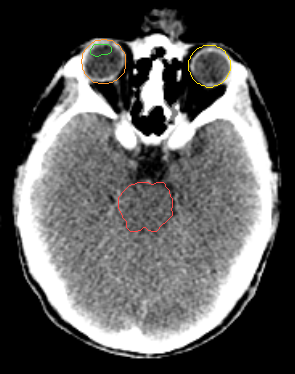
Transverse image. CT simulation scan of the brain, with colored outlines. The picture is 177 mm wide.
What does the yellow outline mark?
The left eye.
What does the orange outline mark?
The right eye.
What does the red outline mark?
The brainstem.
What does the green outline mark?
The right lens.